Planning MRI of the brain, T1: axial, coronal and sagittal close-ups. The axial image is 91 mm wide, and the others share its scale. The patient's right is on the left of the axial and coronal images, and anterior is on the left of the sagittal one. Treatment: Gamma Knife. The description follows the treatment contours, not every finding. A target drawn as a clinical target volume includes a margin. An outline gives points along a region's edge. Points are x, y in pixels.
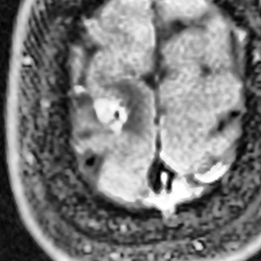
Axial: 12 mm across and 13 mm from front to back, outline 99,98 116,100 126,110 127,121 120,129 120,134 113,134 107,124 98,118 94,103.
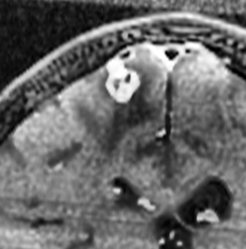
Coronal: 11 mm wide and 15 mm high.
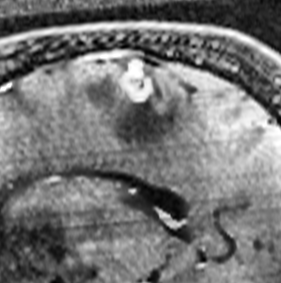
Sagittal: 12 mm from front to back and 14 mm high.
Findings: Target: a metastasis in the right frontal lobe, 12 x 13 x 15 mm (transverse, anteroposterior, craniocaudal), 0.80 mL.